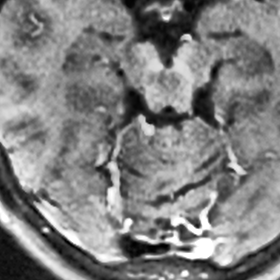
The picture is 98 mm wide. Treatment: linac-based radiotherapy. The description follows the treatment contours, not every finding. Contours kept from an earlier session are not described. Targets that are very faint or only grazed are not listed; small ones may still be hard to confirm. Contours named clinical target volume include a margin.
T1-weighted brain MRI for radiotherapy planning; axial slice, close-up. There is a metastasis in the right cerebellar hemisphere, 6 mm.